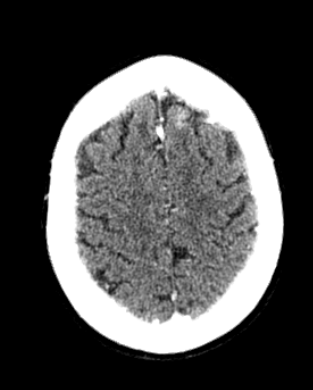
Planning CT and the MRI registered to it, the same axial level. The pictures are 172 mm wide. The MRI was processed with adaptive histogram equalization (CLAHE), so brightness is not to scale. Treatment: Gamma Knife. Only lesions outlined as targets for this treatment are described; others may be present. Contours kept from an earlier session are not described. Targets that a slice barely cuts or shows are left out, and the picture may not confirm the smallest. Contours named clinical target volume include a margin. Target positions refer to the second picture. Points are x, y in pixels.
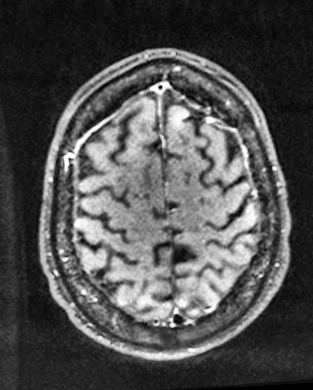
A metastasis in the left superior frontal lobe, 11 x 8 mm: (179, 119).